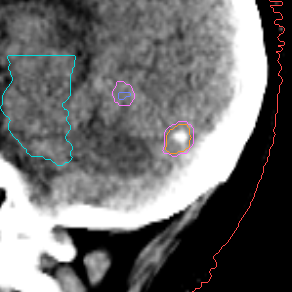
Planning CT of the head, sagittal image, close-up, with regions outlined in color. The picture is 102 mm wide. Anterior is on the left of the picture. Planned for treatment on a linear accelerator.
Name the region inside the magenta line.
The combined planning target volume of several targets.
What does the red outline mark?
The external contour of the head.
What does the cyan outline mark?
The brainstem.
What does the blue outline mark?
The gross tumor volume (GTV) of a metastasis in the cerebellar vermis.
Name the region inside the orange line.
The gross tumor volume (GTV) of a metastasis along the left side of the tentorium.